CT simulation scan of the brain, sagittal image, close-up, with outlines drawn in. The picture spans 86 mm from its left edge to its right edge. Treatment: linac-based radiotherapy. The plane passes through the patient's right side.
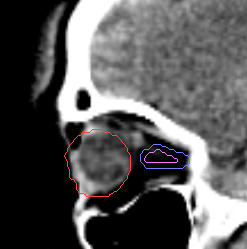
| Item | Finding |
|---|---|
| Blue | the planning risk volume of the optic apparatus, which adds a margin to it |
| Red | the right eye |
| Magenta | the optic apparatus |